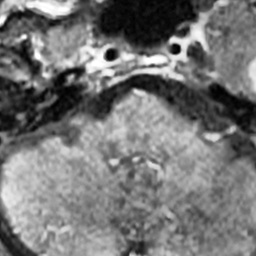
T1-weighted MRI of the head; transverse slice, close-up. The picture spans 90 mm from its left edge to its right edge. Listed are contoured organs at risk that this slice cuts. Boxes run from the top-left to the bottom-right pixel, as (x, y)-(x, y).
Position of the brainstem: box (102, 93)-(182, 157).